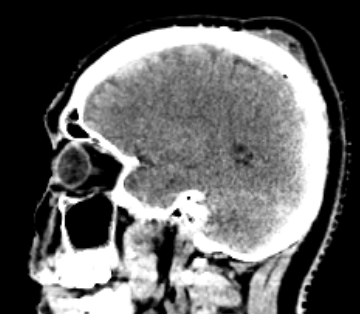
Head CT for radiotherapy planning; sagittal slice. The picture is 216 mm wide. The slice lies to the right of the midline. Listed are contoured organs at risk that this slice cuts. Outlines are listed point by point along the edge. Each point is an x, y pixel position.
The right eye is at outline 68,144 86,150 94,164 88,180 77,188 62,185 50,172 55,152.